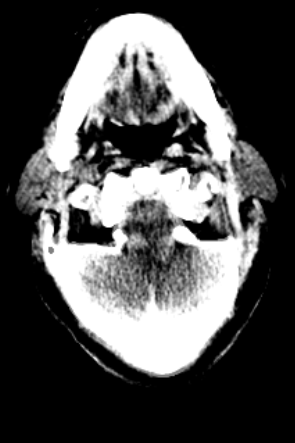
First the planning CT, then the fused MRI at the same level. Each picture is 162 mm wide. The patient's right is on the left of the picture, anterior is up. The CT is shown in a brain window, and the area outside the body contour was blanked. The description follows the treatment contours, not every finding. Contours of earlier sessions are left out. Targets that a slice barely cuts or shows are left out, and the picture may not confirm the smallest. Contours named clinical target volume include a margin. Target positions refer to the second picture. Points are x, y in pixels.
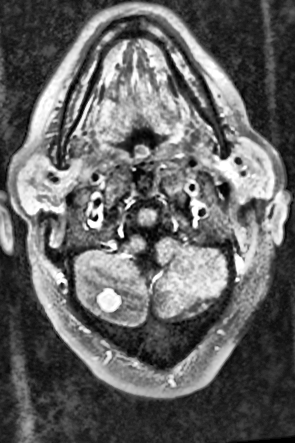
A metastasis in the right cerebellar hemisphere measures 14 mm; position: (109, 301).